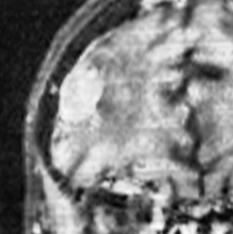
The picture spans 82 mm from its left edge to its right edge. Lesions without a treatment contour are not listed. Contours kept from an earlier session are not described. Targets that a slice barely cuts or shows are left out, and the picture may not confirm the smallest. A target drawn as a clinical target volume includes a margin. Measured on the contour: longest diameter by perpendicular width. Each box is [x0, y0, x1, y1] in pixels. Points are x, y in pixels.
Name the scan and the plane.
Brain MRI, T1-weighted; coronal slice, close-up.
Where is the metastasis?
A metastasis in the right frontal lobe, 24 x 15 mm: box [60, 61, 103, 122].